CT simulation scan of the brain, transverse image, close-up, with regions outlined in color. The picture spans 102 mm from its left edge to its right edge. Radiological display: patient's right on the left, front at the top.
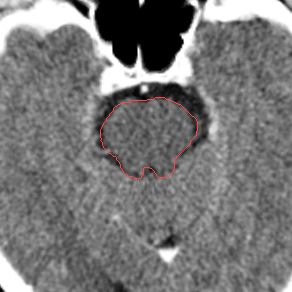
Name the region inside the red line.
The brainstem.